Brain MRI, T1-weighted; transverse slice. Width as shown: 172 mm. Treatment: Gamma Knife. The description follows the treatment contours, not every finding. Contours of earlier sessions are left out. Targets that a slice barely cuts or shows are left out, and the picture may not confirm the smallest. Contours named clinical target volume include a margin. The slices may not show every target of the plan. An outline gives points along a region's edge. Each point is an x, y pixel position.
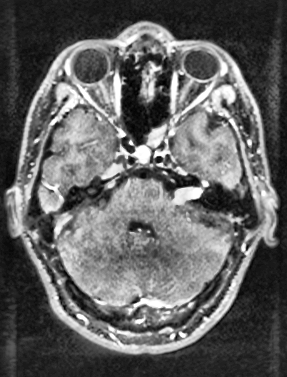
A tumor in the region of the left internal auditory canal and cerebellopontine angle, 19 x 10 mm: outline (186, 187) (199, 187) (203, 190) (199, 198) (187, 200) (180, 205) (175, 204) (173, 199) (175, 196) (174, 192) (177, 189).
Findings: One target was outlined. The tumor in the region of the left internal auditory canal and cerebellopontine angle measures 18 mm from side to side, 11 mm from front to back and 9 mm in height, with a volume of 0.68 mL.